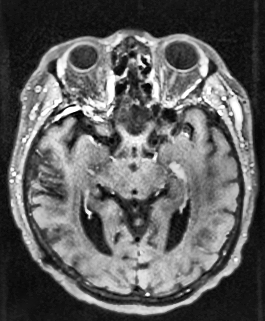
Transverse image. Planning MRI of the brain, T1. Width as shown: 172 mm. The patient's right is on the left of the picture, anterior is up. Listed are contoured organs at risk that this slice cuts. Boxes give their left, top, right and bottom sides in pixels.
{"left optic tract": "box left=144, top=143, right=156, bottom=156", "right optic tract": "box left=112, top=143, right=127, bottom=159", "left eye": "box left=164, top=40, right=203, bottom=75", "left optic nerve": "box left=167, top=71, right=178, bottom=88", "right eye": "box left=66, top=42, right=97, bottom=73", "brainstem": "box left=124, top=170, right=166, bottom=200", "optic chiasm": "box left=116, top=121, right=156, bottom=146"}